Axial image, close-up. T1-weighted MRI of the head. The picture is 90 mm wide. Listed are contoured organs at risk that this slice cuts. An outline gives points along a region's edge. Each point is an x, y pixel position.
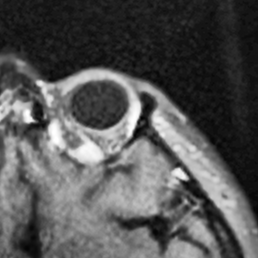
- The left eye is at outline 91,68 118,74 129,89 126,119 106,133 80,129 65,109 70,82.